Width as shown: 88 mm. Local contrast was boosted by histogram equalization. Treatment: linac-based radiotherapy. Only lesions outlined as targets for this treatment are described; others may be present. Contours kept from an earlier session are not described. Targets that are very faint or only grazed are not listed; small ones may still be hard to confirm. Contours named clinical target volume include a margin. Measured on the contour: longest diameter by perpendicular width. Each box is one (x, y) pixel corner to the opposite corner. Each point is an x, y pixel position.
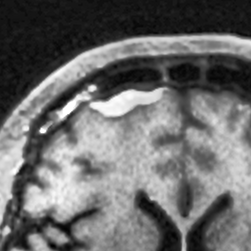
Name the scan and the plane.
T1-weighted brain MRI for radiotherapy planning; axial slice, close-up.
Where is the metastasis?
A metastasis in the right frontal lobe, 27 x 8 mm: box (94, 87) to (169, 114).